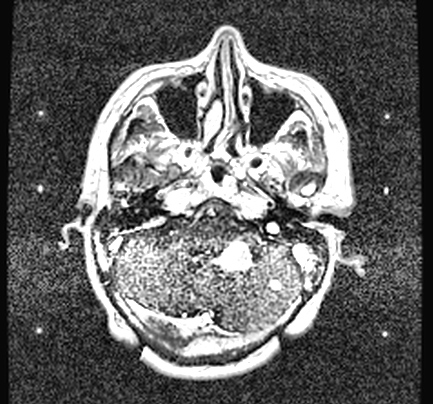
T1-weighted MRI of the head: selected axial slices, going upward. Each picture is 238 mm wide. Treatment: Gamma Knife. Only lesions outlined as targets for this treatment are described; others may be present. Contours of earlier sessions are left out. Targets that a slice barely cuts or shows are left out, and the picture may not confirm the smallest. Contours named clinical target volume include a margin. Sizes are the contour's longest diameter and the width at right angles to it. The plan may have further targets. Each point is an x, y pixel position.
A metastasis on the left, 9 x 8 mm: (275, 284).
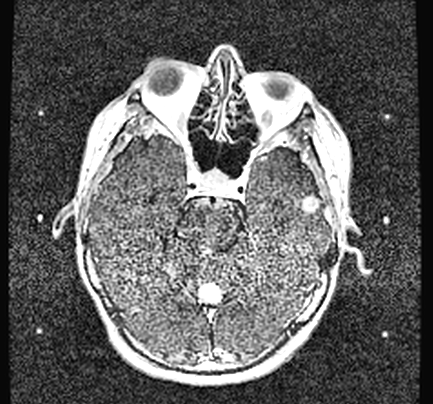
A metastasis measures 16 x 14 mm. There is a metastasis on the left, 13 x 12 mm.
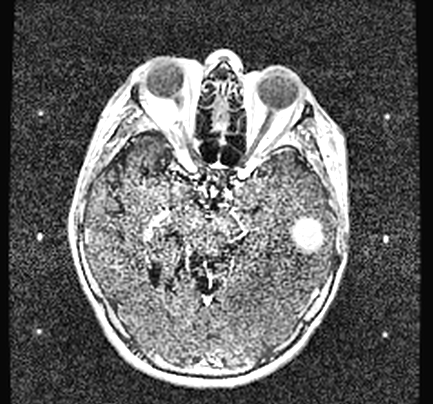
There is a metastasis on the left, 23 x 22 mm, at (307, 233).
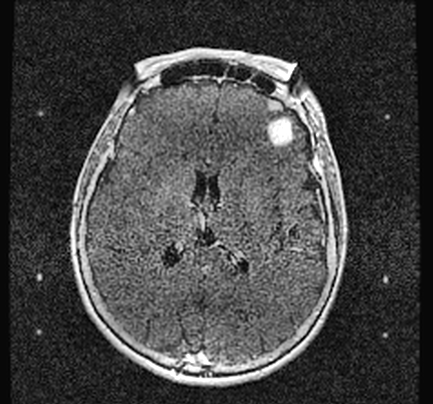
A metastasis on the left measures 19 mm; position: (279, 130). A metastasis on the left, 10 x 7 mm: (272, 104).
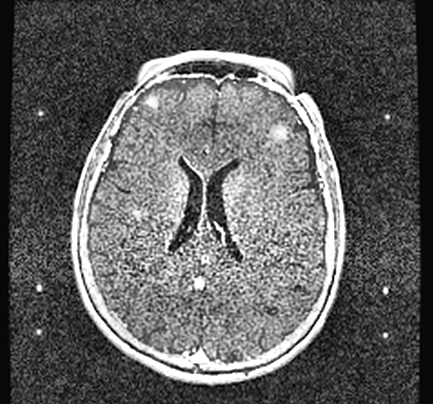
A metastasis on the right, 10 x 8 mm: (151, 102). There is a metastasis, 9 mm, at (197, 283). There is a metastasis on the left, 11 x 10 mm, at (279, 132).
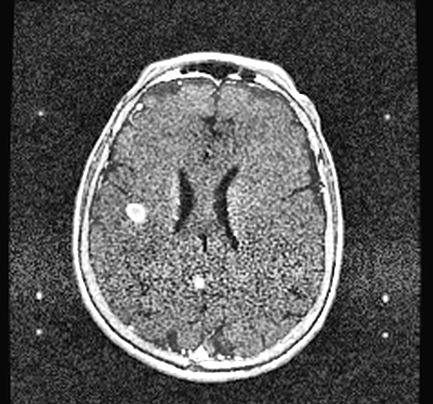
On the right, a metastasis of 15 x 13 mm. A metastasis measures 10 x 7 mm.
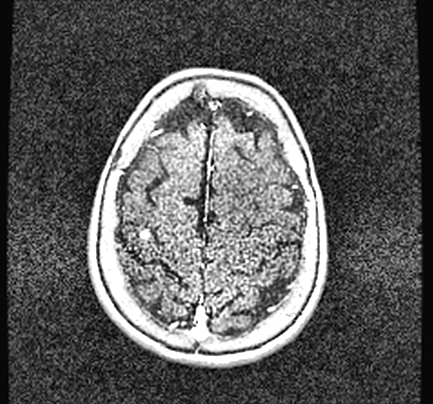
A metastasis on the right measures 8 x 7 mm; position: (145, 234).
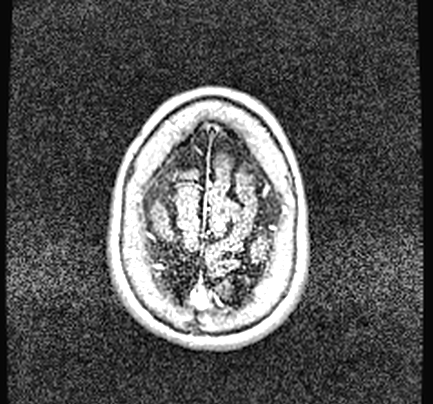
A metastasis, 7 mm: (219, 225).
{"largest shown": "metastasis on the left, 4.0 mL"}